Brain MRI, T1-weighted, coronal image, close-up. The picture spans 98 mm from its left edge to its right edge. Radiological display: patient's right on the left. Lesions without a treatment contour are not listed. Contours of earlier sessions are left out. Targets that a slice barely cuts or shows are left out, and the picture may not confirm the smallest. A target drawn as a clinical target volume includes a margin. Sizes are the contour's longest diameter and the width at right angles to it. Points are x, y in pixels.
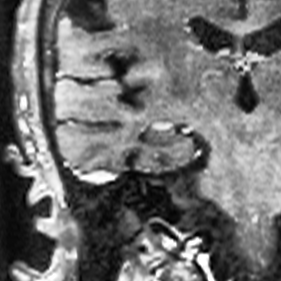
{"target": "metastasis in the right temporo-occipital region, 13 x 5 mm, (98, 174)"}